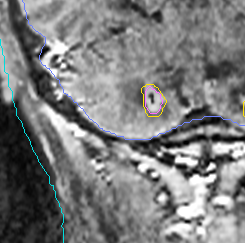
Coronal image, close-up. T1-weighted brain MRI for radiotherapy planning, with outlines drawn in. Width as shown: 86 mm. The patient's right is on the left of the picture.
- Magenta: the gross tumor volume (GTV) of a metastasis in the right cerebellar hemisphere.
- Yellow: the planning target volume (PTV).
- Cyan: the external contour of the head.
- Blue: the brain.